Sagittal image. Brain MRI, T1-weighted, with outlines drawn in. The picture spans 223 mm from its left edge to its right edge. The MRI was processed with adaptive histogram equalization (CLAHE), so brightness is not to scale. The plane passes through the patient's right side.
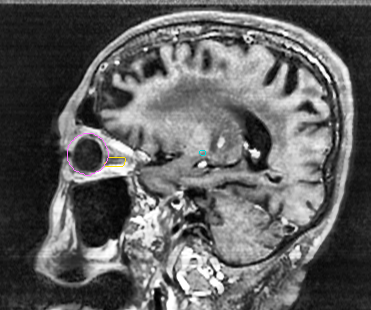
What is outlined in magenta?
The right eye.
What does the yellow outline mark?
The right optic nerve.
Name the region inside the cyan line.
The right optic tract.